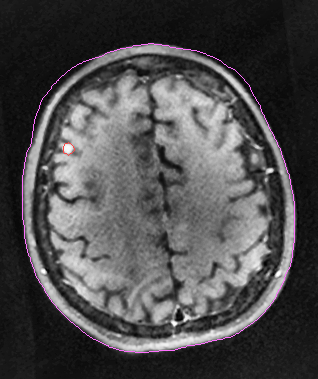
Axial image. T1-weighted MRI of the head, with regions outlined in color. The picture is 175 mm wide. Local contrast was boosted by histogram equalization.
- Red: the gross tumor volume (GTV) of a metastasis in the right frontal lobe.
- Magenta: the external contour of the head.